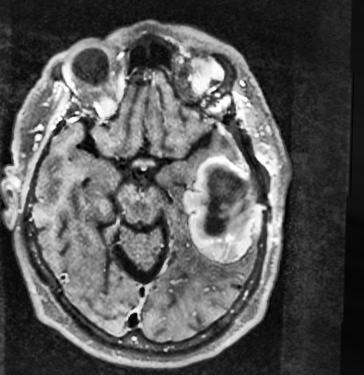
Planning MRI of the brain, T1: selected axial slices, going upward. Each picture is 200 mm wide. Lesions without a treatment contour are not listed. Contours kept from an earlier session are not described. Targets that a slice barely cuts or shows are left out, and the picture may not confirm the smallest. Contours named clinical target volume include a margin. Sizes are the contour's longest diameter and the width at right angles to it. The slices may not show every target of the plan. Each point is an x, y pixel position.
In the left temporal lobe, a clinical target volume of 60 x 47 mm.
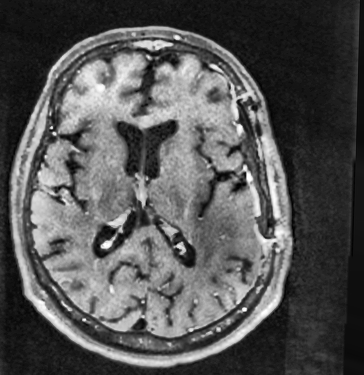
There is a metastasis in the right frontal lobe, 4 mm, at (100, 87).
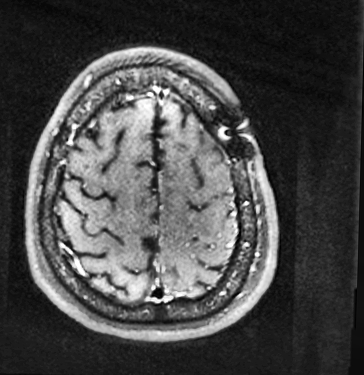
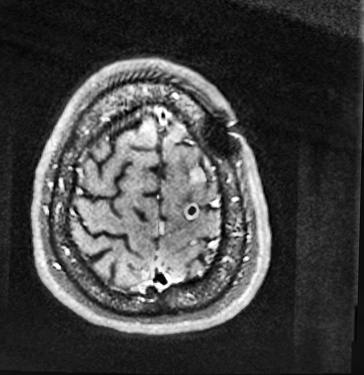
There is a metastasis in the left parietal lobe, 10 x 9 mm. A metastasis in the left frontal lobe measures 13 x 8 mm.
- The largest target shown is the clinical target volume in the left temporal lobe, 58.7 mL.